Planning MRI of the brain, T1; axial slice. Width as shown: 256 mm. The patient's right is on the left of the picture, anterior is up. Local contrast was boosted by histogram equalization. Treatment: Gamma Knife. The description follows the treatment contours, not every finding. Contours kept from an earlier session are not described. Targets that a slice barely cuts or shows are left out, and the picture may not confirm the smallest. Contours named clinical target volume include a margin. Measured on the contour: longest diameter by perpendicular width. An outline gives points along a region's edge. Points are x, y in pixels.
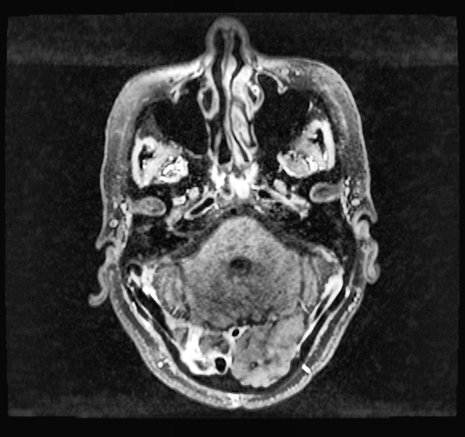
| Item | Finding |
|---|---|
| Target | resection cavity on the right, 28 x 17 mm, outline (194, 322) (202, 323) (206, 328) (211, 359) (209, 369) (199, 373) (188, 367) (179, 354) (184, 332) |
| Brainstem | outline (242, 216) (251, 216) (264, 226) (266, 247) (257, 257) (219, 261) (213, 250) (215, 229) (228, 217) |